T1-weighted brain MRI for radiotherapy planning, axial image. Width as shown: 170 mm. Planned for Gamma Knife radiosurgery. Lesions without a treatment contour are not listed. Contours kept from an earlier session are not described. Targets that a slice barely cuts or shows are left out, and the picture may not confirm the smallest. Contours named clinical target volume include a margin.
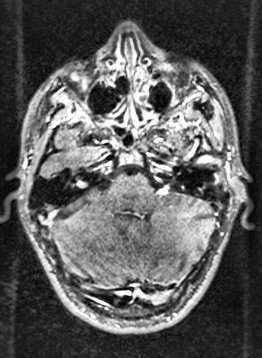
A tumor in the region of the right internal auditory canal and cerebellopontine angle measures 8 x 6 mm.